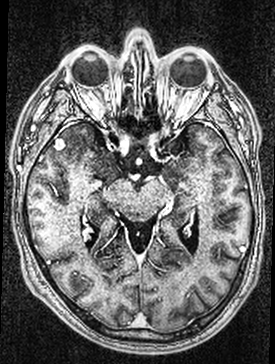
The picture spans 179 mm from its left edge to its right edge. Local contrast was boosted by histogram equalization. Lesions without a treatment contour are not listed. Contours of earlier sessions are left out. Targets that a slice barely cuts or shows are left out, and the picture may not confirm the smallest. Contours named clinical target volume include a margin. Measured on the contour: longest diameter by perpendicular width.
{"study": "Brain MRI, T1-weighted; transverse slice", "target": "metastasis in the right temporal lobe, 10 x 9 mm"}